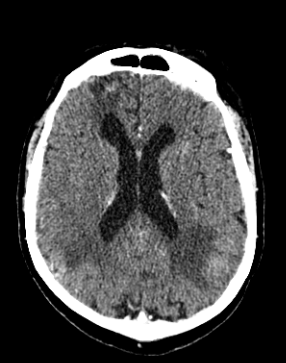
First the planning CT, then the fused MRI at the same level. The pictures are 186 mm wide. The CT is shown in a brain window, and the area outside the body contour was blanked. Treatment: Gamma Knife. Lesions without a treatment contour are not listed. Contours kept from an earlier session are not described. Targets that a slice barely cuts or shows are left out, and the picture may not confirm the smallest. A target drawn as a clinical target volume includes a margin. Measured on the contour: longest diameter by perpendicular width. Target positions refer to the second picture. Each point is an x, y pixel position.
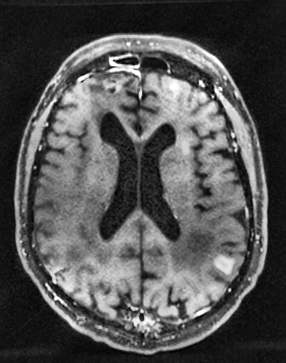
There is a metastasis in the left internal capsule, 9 x 5 mm, at (185, 146).